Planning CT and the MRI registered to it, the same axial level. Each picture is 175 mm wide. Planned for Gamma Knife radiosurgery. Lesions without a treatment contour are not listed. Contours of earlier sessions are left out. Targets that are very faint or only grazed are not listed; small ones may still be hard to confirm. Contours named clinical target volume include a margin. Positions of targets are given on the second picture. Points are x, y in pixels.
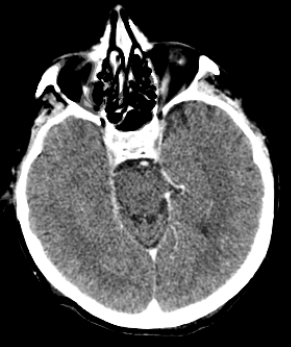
Position of the brainstem: (143, 194).
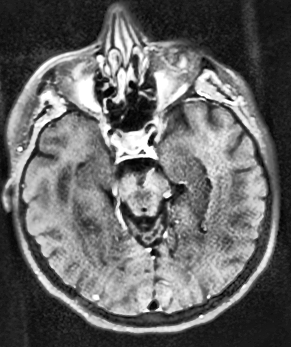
- There is a metastasis in the right occipital lobe, 4 mm, at (95, 297).